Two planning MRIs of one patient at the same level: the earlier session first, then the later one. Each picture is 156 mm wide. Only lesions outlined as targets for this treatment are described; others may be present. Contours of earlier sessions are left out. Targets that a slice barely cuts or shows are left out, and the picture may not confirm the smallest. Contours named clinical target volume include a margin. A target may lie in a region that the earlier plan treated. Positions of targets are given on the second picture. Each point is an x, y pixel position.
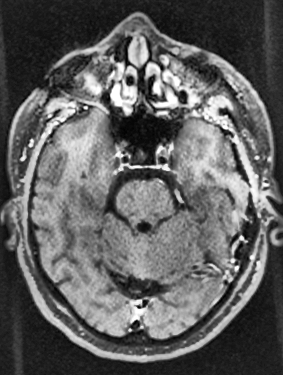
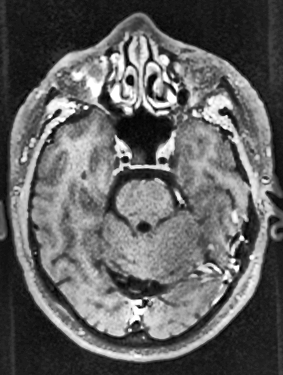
New target on the later scan: a metastasis on the left, 4 mm, position (211, 246). The earlier plan had no target at this site.